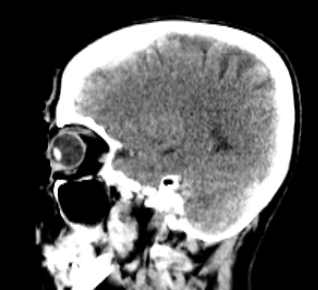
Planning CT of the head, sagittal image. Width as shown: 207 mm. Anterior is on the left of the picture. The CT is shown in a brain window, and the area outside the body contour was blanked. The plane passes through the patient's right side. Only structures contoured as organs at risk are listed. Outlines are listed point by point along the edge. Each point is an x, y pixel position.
- Position of the right eye: outline 62,131 80,137 88,149 81,169 68,176 54,171 44,154 51,138.
- The right lens is at outline 54,147 58,149 58,153 59,154 57,161 53,158 53,154 52,153 52,149.